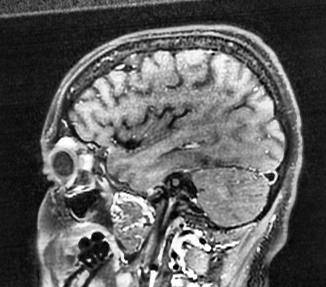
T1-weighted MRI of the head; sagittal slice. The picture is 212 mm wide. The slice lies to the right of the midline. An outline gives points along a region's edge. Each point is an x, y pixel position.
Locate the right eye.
outline 58,149 72,153 78,160 76,177 67,184 53,182 45,174 45,160